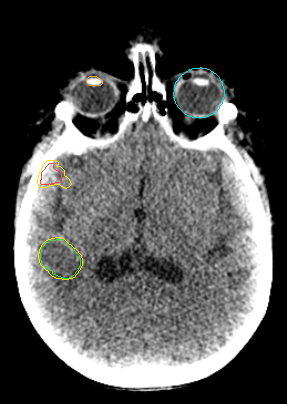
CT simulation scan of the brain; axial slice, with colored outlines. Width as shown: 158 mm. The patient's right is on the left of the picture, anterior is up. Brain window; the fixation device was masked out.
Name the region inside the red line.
The gross tumor volume (GTV) of a metastasis in the right temporal lobe.
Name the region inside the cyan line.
The left eye.
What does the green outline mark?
The gross tumor volume (GTV) of a metastasis in the right temporal lobe.
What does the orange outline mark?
The right lens.
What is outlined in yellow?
The planning target volume (PTV).